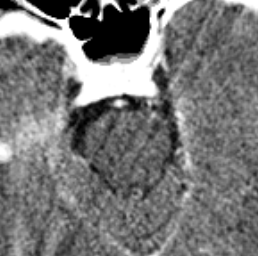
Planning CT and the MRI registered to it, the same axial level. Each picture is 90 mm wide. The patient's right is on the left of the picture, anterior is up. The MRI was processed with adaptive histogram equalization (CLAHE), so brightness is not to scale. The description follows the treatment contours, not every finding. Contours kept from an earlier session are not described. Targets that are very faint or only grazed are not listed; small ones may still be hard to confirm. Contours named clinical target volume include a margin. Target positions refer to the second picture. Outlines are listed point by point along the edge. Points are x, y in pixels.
Position of the brainstem: outline 132,110 151,110 165,117 169,146 155,169 153,184 139,189 132,180 123,191 112,187 87,158 84,142 98,117.
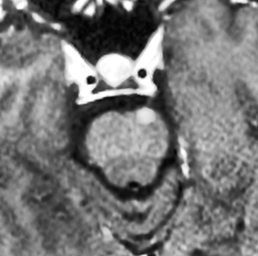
{"target": "metastasis in the brainstem, 6 mm, outline 142,107 150,107 155,112 155,119 151,123 143,123 139,119 139,110"}